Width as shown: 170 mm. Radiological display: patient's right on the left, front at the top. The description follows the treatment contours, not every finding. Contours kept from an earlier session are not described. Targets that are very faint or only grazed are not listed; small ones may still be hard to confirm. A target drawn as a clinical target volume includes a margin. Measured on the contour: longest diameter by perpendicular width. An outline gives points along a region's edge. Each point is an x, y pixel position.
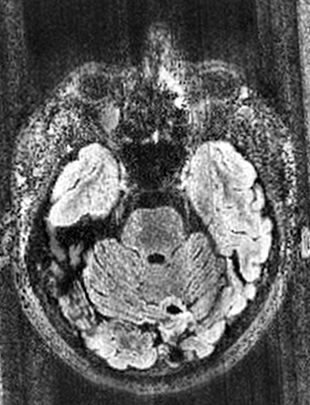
{"study": "Axial image. Head MRI for radiotherapy planning", "target": "resection cavity in the left posterior fossa, 27 x 15 mm, outline 168,297 178,297 189,308 192,317 195,318 200,325 197,333 190,341 180,341 180,327 174,323 171,318 168,318 163,310 163,304", "brainstem": "outline 165,205 183,215 188,247 174,255 148,257 136,249 122,249 127,218 139,208", "right eye": "outline 84,66 103,67 114,81 114,93 104,106 83,107 70,92 70,80", "left eye": "outline 214,60 231,64 239,77 236,94 225,102 204,99 195,86 201,67"}